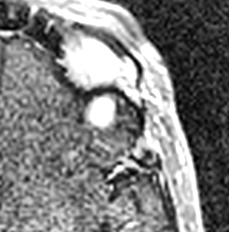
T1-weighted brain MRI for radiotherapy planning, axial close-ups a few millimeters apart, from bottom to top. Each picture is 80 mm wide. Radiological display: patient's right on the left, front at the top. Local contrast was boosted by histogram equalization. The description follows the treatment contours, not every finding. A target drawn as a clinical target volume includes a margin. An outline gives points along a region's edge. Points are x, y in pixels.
Axial: 11 mm across and 13 mm from front to back, outline (103, 92) (117, 99) (117, 122) (109, 132) (84, 122) (84, 105).
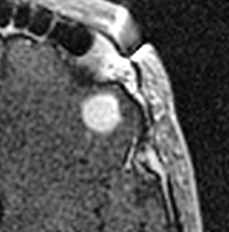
Axial: 15 mm across and 16 mm from front to back, outline (95, 90) (112, 90) (119, 97) (122, 124) (110, 136) (91, 133) (79, 118) (79, 100).
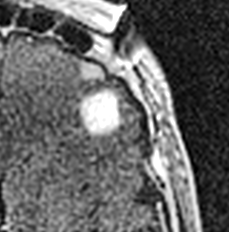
Axial: 17 mm across and 18 mm from front to back.
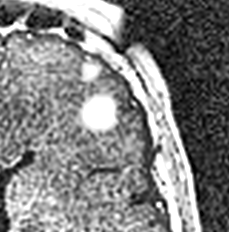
Axial: 13 mm across and 15 mm from front to back.
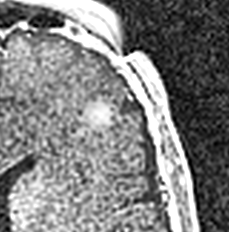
Axial: 10 mm across and 10 mm from front to back.
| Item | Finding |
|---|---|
| Target | metastasis on the left, 17 x 18 x 16 mm, 2.3 mL |